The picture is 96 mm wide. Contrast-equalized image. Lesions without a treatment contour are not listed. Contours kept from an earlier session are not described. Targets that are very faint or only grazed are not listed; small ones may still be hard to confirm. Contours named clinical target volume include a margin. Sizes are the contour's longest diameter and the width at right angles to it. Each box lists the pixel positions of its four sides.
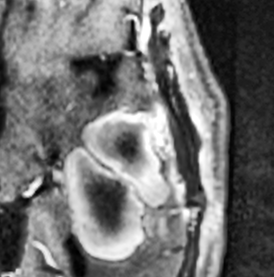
T1-weighted brain MRI for radiotherapy planning, transverse image, close-up. A clinical target volume in the left temporal lobe, 58 x 43 mm: box left=65, top=104, right=186, bottom=260. Left optic tract: box left=39, top=132, right=47, bottom=141.